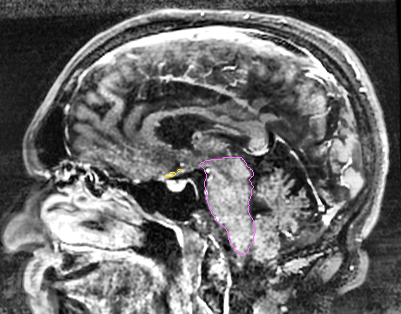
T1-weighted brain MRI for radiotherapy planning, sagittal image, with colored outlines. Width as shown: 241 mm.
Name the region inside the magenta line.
The brainstem.
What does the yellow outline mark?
The optic chiasm.